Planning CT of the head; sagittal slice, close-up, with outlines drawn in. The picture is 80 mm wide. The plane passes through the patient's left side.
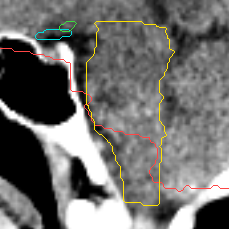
- Red: the brain.
- Cyan: the optic chiasm.
- Yellow: the brainstem.
- Green: the left optic tract.